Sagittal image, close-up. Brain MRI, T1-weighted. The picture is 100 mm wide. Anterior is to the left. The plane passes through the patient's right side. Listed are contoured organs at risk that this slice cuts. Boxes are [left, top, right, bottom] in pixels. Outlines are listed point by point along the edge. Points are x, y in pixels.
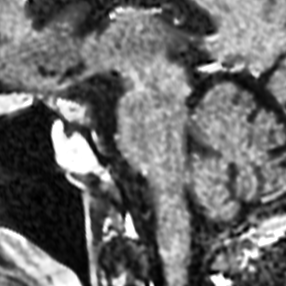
- Position of the brainstem: box [116, 61, 191, 235].
- Optic chiasm: outline 86,70 94,70 94,74 90,79 87,79 81,83 74,83 73,85 64,87 61,90 49,90 52,85 55,85 57,83 64,83.